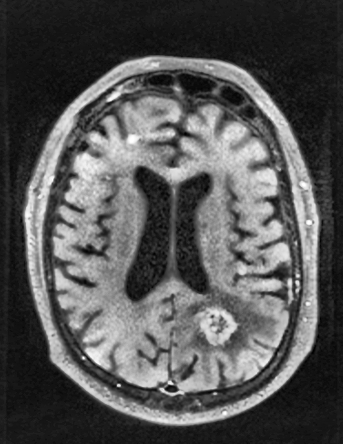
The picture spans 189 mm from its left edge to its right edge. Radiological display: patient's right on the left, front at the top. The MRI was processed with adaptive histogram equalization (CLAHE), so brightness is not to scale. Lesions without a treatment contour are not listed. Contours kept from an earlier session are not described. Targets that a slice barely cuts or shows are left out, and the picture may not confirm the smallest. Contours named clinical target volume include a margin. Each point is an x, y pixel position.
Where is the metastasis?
A metastasis in the left periventricular region measures 22 x 19 mm; position: (217, 326).
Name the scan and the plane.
T1-weighted MRI of the head, transverse image.